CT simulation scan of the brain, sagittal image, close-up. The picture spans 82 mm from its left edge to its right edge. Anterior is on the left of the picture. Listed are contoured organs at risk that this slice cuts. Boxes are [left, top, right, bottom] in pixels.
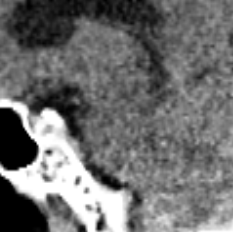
- Position of the brainstem: box [74, 67, 160, 190].